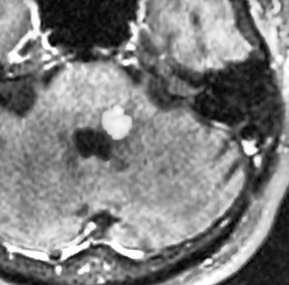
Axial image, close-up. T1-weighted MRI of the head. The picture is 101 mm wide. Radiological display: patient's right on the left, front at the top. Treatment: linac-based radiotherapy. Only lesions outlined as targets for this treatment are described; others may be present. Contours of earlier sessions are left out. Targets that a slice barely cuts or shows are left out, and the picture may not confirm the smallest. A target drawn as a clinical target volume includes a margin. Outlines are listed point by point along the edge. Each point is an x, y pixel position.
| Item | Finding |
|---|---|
| Target | metastasis in the left posterior fossa, 11 x 10 mm, outline (119, 105) (123, 105) (124, 112) (130, 115) (131, 128) (126, 134) (115, 136) (108, 129) (105, 116) |